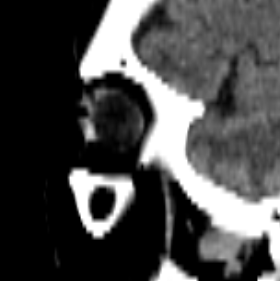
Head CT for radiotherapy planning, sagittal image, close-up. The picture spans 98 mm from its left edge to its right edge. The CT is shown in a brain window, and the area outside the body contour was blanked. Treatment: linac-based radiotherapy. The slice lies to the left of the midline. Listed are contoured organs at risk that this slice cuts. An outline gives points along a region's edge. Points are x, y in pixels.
{"left eye": "outline (94, 83) (120, 83) (141, 106) (138, 139) (124, 152) (89, 152) (73, 133) (72, 106)"}